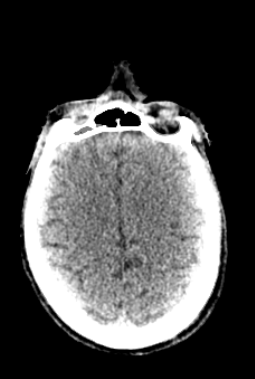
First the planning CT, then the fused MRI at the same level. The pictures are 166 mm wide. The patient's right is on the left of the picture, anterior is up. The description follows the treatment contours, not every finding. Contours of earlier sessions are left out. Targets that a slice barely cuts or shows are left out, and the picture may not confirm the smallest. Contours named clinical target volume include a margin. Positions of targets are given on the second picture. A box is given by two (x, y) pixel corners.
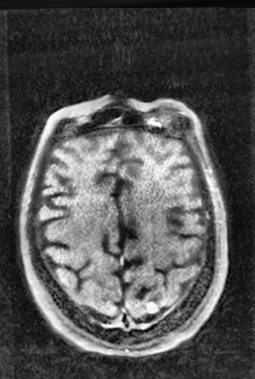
Findings: A metastasis in the left frontal lobe measures 10 x 8 mm; position: box (146, 302)-(159, 315).